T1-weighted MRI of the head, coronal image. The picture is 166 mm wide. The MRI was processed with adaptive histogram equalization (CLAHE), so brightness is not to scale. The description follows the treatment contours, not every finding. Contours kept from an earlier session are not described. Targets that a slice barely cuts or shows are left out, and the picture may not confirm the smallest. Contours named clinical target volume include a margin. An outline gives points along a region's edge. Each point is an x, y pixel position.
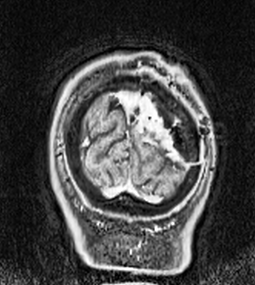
- There is a clinical target volume around a surgical cavity in the left parieto-occipital region, 34 x 26 mm, at outline 138,97 152,97 152,101 158,106 156,108 165,112 165,116 161,118 168,127 171,123 171,129 167,131 173,132 171,138 133,138 133,123 138,118 136,116 138,101 142,100.